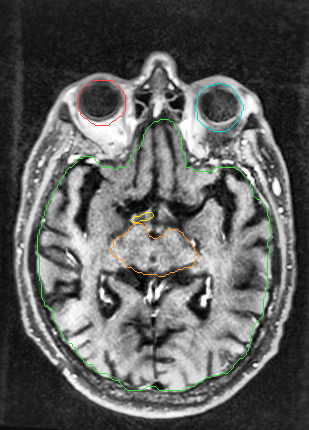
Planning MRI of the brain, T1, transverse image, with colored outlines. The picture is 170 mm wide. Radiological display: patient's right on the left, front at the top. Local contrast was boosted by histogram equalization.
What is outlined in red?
The right eye.
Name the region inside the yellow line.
The right optic tract.
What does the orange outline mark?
The brainstem.
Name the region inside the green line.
The brain.
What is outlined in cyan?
The left eye.